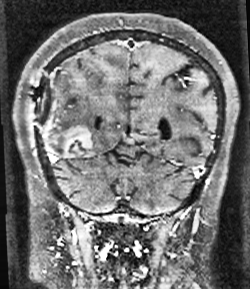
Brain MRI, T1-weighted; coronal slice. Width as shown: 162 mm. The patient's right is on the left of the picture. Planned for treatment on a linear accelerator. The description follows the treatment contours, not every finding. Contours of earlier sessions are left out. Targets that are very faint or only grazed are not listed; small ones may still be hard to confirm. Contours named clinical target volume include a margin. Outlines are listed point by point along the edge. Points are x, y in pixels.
A surgical cavity in the right temporal region measures 50 x 32 mm; position: outline 42,95 59,95 56,101 63,109 58,113 64,117 56,123 62,126 61,129 89,126 94,130 91,138 94,142 92,146 97,149 92,155 81,158 58,158 48,153 40,132 39,118 41,117 37,112 39,111 37,104 41,102.